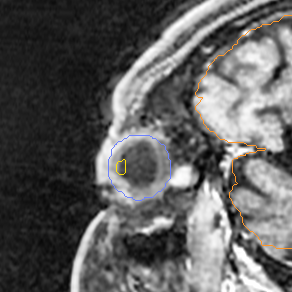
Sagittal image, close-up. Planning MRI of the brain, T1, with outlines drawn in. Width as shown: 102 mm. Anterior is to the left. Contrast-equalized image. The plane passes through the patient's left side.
{"orange": "the brain", "blue": "the left eye", "yellow": "the left lens"}